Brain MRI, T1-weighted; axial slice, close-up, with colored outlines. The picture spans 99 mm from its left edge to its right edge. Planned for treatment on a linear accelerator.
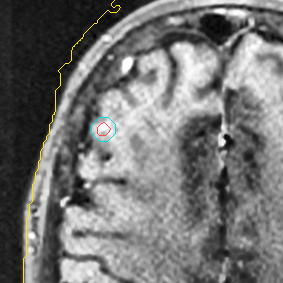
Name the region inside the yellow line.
The external contour of the head.
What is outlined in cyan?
The planning target volume (PTV).
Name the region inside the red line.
The gross tumor volume (GTV) of a metastasis in the right frontal lobe.